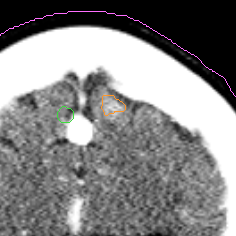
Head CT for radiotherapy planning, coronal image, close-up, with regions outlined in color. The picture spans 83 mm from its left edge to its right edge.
- Orange: the gross tumor volume (GTV) of a metastasis in the left superior frontal lobe.
- Green: the prescription isodose surface of an earlier Gamma Knife session (20 Gy, 50% line).
- Magenta: the external contour of the head.